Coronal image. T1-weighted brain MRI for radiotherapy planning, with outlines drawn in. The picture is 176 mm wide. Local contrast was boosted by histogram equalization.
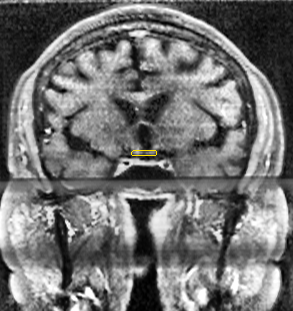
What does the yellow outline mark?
The optic chiasm.